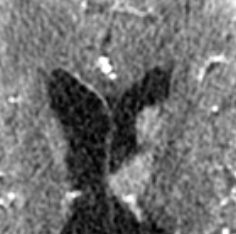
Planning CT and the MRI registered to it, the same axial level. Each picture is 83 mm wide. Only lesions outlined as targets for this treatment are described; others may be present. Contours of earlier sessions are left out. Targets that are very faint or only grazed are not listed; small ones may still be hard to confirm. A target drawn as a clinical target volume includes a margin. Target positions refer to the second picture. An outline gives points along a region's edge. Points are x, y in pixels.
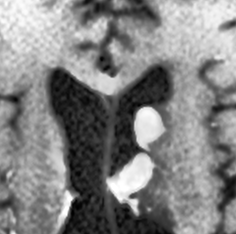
- A tumor in or next to the ventricles measures 15 x 10 mm; position: outline 125,184 143,186 141,191 128,195 137,198 135,204 137,209 127,203 122,206 111,191 115,187; outline 141,153 146,153 154,164 149,182 113,180 122,167.
- A tumor in or next to the ventricles measures 14 x 10 mm; position: outline 143,108 154,110 159,115 162,125 162,133 148,142 145,149 138,145 138,139 135,135 135,115.